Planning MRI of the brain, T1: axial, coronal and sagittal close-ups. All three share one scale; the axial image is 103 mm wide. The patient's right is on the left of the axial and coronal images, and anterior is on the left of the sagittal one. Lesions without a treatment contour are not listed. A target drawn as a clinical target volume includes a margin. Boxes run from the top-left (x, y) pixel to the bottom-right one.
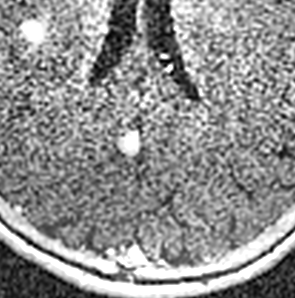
Axial: 7 mm across and 9 mm from front to back, box (119, 130) to (139, 156).
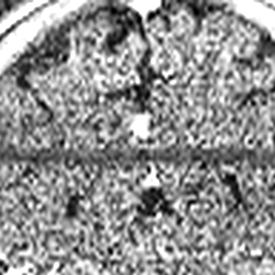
Coronal: 8 mm wide and 9 mm high.
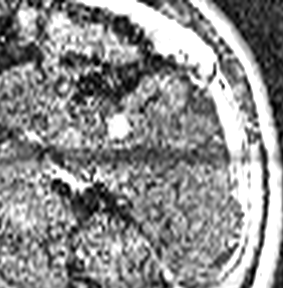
Sagittal: 10 mm from front to back and 9 mm high.
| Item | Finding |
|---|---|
| Target | metastasis, 8 x 10 x 9 mm, 0.38 mL |